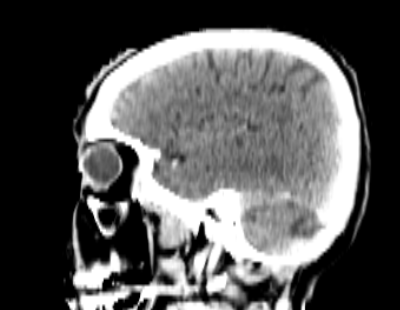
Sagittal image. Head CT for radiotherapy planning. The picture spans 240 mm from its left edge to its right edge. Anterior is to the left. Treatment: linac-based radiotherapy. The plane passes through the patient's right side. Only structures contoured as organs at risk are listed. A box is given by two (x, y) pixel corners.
Findings: Right eye: box (75, 145)-(123, 196). Right lens: box (80, 162)-(88, 176).